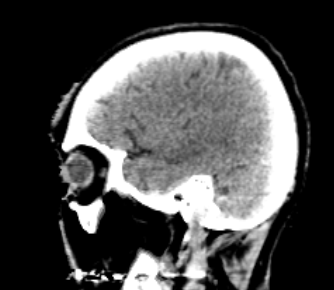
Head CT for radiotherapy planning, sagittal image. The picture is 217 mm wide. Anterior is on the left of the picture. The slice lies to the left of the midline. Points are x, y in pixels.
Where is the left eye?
(76, 171)